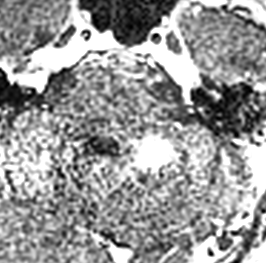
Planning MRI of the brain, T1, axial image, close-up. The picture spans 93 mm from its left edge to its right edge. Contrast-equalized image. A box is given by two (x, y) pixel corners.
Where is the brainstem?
box (57, 73)-(162, 136)